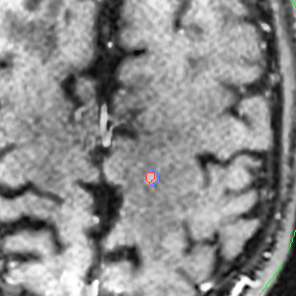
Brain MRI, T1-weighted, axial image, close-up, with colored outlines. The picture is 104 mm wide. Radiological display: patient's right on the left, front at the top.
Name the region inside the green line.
The external contour of the head.
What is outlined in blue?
The prescription isodose surface of an earlier Gamma Knife session (20 Gy, 73% line).
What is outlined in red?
The contour of a metastasis in the left frontal lobe, treated in an earlier session.